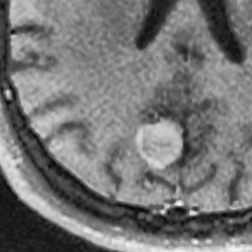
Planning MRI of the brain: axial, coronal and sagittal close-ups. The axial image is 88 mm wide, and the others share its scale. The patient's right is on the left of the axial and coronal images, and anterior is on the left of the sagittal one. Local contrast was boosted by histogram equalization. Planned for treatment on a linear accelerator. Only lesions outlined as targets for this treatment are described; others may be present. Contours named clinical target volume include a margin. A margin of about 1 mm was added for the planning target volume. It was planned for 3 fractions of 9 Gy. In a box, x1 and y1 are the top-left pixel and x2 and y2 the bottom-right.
Axial: 17 mm across and 19 mm from front to back, box x1=135 y1=117 x2=183 y2=170.
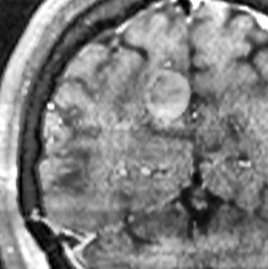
Coronal: 16 mm wide and 17 mm high, box x1=144 y1=70 x2=191 y2=119.
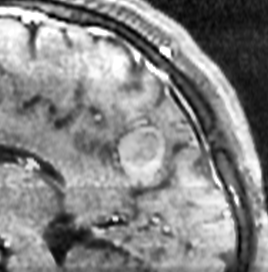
Sagittal: 19 mm from front to back and 17 mm high, box x1=113 y1=127 x2=166 y2=176.
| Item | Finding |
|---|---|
| Target | metastasis on the right, 17 x 19 x 17 mm, 2.4 mL |